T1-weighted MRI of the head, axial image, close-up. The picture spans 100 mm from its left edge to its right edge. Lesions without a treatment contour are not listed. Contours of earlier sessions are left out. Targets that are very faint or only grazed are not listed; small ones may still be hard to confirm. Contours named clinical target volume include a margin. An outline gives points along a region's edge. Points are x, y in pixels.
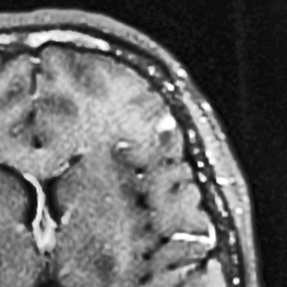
A metastasis in the left frontal lobe, 7 x 6 mm: outline (165, 115) (173, 117) (176, 127) (172, 131) (159, 132) (157, 126).